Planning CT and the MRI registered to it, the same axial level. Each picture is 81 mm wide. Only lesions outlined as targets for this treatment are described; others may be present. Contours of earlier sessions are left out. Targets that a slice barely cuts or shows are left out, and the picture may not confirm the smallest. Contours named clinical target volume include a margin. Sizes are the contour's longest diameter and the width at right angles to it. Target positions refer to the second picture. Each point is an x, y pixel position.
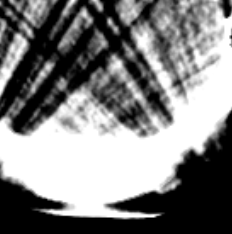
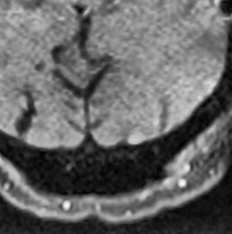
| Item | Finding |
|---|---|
| Target | metastasis in the left cerebellar hemisphere, 5 mm, (136, 137) |